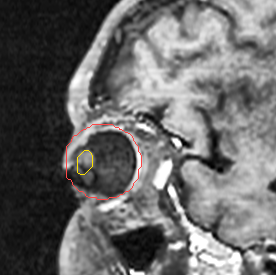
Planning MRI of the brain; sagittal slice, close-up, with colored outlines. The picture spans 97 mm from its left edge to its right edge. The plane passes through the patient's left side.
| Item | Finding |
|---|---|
| Yellow | the left lens |
| Red | the left eye |